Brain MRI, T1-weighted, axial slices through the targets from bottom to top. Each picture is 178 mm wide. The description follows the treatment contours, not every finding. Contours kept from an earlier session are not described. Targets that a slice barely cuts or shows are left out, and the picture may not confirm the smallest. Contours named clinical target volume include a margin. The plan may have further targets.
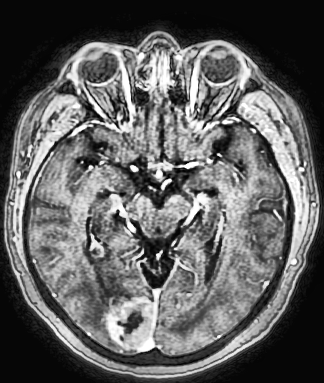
A metastasis of 32 x 29 mm lies in the right parieto-occipital region.
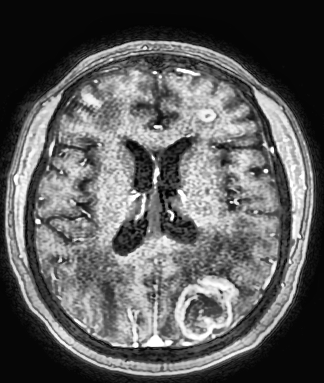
There is a metastasis in the left parietal lobe, 38 x 31 mm. In the left frontal lobe, a metastasis of 10 x 8 mm.
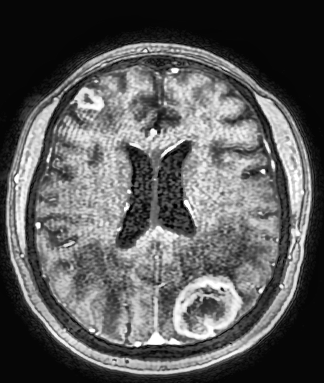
There is a metastasis in the right frontal lobe, 17 x 12 mm. A metastasis of 40 x 32 mm lies in the left parietal lobe.
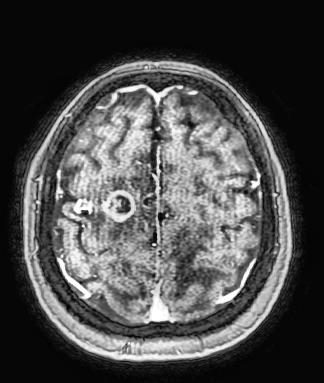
A metastasis of 10 mm lies in the right frontal lobe. A metastasis in the right frontal lobe measures 18 mm.
- Six targets were outlined, 39.8 mL in all.
- The largest is the metastasis in the left parietal lobe, 21.3 mL.